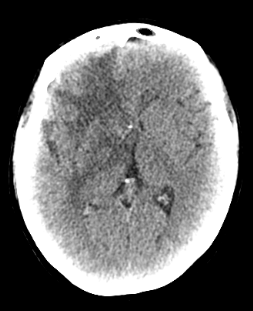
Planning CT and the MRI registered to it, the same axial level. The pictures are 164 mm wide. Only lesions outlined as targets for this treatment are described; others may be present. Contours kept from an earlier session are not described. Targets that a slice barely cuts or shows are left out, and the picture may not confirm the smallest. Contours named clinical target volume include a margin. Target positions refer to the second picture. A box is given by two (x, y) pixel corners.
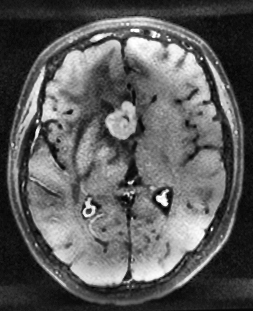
- There is a metastasis in or next to the ventricles, 25 x 21 mm, at box (106, 102)-(137, 139).